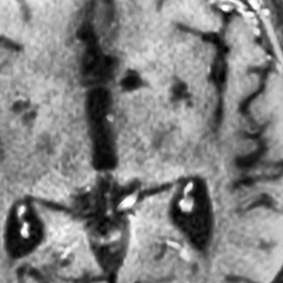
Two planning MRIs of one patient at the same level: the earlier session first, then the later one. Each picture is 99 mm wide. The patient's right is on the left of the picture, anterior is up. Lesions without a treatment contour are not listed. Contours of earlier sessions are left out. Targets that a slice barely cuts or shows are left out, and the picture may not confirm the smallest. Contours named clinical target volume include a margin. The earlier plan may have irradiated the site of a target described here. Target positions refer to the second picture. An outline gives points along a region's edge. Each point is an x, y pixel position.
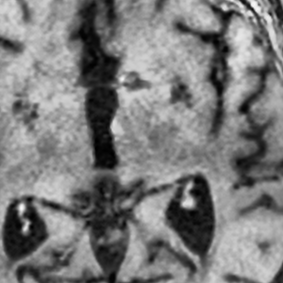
- The site on the left was outlined in both sessions: 0.52 mL earlier, 0.04 mL on the later scan, where it measures 6 mm, position outline (114, 115) (120, 117) (117, 133) (109, 128) (109, 120).